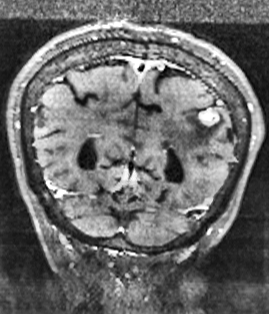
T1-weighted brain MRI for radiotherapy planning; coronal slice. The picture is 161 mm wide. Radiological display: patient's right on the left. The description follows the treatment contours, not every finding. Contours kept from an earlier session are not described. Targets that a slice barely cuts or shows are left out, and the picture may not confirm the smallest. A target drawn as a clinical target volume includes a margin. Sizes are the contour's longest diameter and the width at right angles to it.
{"target": "metastasis in the left parietal lobe, 14 x 10 mm"}